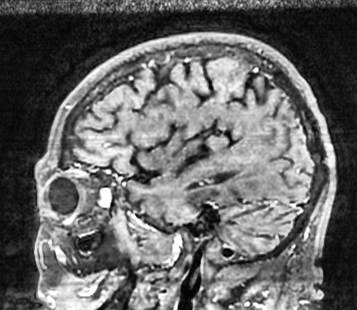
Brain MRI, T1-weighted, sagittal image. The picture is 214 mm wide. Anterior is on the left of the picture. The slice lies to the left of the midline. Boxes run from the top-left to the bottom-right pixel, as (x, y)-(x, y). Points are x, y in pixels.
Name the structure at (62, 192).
The left eye.
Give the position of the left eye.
box (39, 168)-(87, 216)
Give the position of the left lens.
box (47, 200)-(54, 213)